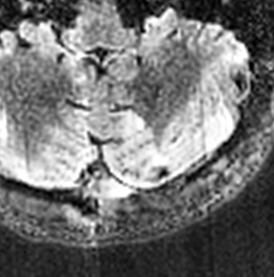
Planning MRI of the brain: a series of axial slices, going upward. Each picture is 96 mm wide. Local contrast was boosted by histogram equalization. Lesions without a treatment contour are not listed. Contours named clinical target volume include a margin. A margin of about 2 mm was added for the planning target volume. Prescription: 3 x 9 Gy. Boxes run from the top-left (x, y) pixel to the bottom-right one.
Axial: 12 mm across and 13 mm from front to back.
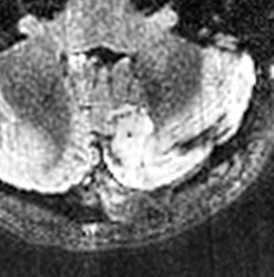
Axial: 17 mm across and 28 mm from front to back, box (110, 105) to (158, 186).
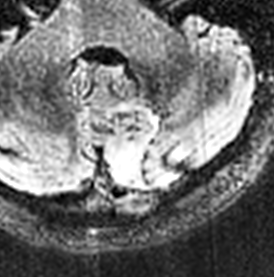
Axial: 19 mm across and 32 mm from front to back.
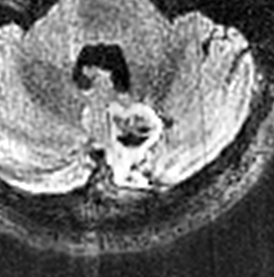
Axial: 20 mm across and 32 mm from front to back, box (110, 105) to (167, 195).
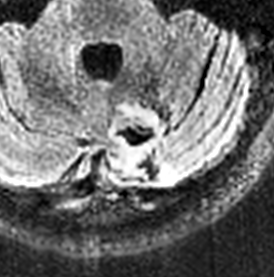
Axial: 25 mm across and 32 mm from front to back.
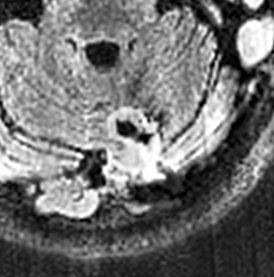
Axial: 22 mm across and 27 mm from front to back, box (110, 108) to (174, 186).
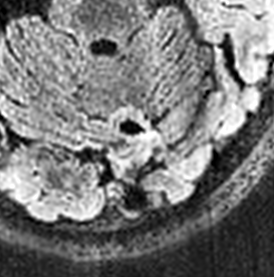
Axial: 20 mm across and 24 mm from front to back, box (115, 108) to (172, 176).
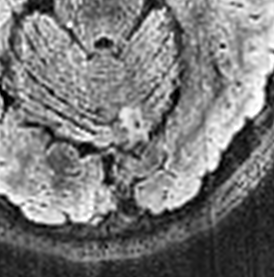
Axial: 16 mm across and 18 mm from front to back.
The surgical cavity in the left posterior fossa measures 26 mm from side to side, 32 mm from front to back and 28 mm in height, with a volume of 8.1 mL.